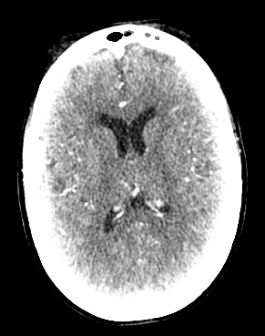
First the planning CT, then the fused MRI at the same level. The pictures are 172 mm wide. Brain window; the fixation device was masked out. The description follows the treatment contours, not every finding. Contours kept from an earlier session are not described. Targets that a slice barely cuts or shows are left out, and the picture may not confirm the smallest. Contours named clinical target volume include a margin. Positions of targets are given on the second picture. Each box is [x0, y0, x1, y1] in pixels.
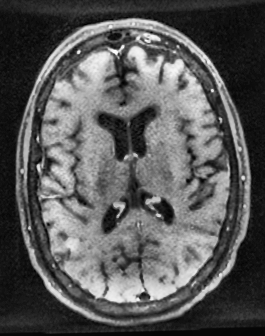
- There is a metastasis in the right temporoparietal region, 9 mm, at box [66, 238, 79, 251].